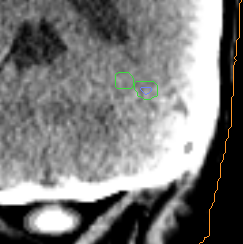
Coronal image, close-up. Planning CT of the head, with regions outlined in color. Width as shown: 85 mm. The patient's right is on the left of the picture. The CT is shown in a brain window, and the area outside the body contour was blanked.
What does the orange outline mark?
The external contour of the head.
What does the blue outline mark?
The gross tumor volume (GTV) of a metastasis on the left.
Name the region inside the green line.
The planning target volume (PTV).